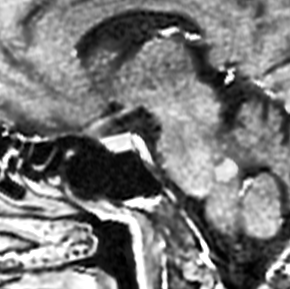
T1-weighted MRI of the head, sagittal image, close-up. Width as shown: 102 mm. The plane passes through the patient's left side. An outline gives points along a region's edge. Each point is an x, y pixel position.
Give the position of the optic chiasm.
outline 115,116 124,116 124,119 121,122 116,122 105,131 101,130 101,125 108,124
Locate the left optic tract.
outline 120,113 126,113 127,119 120,119
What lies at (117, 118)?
The optic chiasm.